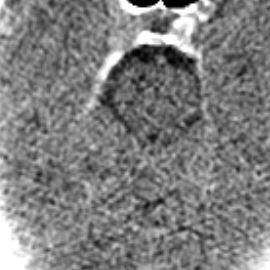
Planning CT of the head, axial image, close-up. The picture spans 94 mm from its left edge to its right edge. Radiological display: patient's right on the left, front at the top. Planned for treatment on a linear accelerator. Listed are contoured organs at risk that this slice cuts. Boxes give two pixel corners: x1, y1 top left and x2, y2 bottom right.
- Brainstem: box x1=111 y1=64 x2=197 y2=136.